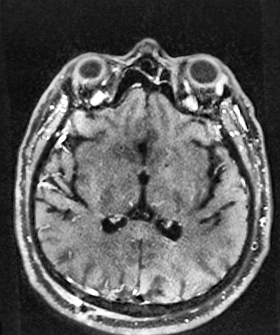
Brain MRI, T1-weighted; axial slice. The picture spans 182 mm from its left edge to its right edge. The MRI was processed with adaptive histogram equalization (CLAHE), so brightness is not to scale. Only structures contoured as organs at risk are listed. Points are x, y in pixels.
- Left eye: (200, 75).
- Left lens: (202, 65).
- Right eye: (89, 73).